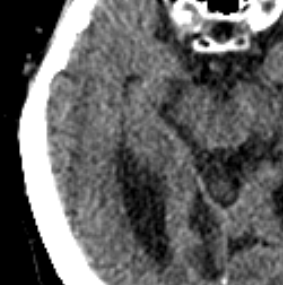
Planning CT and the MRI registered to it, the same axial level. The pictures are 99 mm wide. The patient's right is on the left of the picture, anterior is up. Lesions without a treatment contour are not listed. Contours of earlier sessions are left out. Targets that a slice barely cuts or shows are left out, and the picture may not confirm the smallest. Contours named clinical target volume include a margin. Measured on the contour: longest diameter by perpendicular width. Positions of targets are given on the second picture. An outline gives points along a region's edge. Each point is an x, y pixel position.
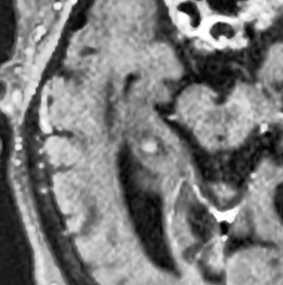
A metastasis in the right hippocampus, 8 mm: outline 144,133 155,135 158,150 153,155 144,155 137,148 137,140.